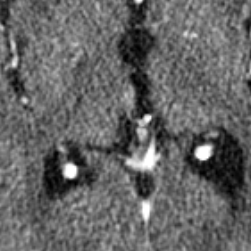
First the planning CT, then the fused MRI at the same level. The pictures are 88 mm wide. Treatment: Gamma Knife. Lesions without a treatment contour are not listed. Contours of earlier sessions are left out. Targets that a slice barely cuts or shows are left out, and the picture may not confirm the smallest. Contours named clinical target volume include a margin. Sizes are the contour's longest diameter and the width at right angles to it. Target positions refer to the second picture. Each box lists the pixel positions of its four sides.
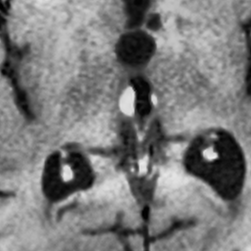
- A tumor in or next to the ventricles measures 10 x 6 mm; position: box left=119, top=85, right=135, bottom=114.
- There is a tumor on the left, 5 mm, at box left=151, top=91, right=159, bottom=105.